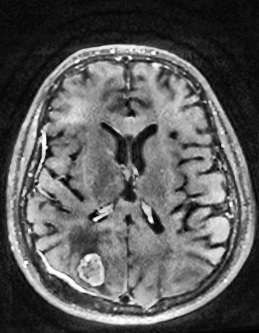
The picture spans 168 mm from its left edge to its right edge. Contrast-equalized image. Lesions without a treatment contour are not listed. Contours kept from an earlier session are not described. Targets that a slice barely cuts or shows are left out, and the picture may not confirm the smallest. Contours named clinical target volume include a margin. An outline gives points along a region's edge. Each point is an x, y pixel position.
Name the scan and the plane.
Planning MRI of the brain, T1, axial image.
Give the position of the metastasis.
A metastasis in the right parieto-occipital region, 22 x 17 mm: outline 88,254 98,255 103,265 103,283 99,286 81,279 78,272 81,258.